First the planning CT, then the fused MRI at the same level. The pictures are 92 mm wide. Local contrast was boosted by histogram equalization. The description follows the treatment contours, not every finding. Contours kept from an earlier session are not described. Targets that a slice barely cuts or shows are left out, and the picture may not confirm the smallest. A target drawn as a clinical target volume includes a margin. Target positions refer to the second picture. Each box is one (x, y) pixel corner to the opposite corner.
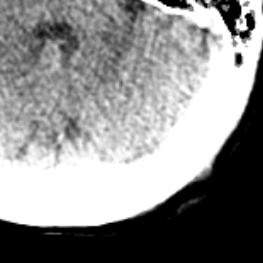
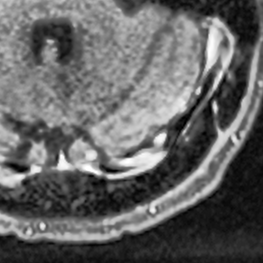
- A metastasis in the left posterior fossa, 5 mm: box (86, 151) to (98, 161).